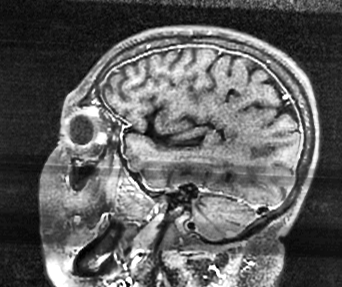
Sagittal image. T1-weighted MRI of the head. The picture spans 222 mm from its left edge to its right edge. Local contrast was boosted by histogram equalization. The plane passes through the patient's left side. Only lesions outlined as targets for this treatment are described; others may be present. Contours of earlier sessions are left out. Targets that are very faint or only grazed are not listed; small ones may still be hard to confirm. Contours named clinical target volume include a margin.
A metastasis of 7 x 5 mm lies in the left cerebellar hemisphere.